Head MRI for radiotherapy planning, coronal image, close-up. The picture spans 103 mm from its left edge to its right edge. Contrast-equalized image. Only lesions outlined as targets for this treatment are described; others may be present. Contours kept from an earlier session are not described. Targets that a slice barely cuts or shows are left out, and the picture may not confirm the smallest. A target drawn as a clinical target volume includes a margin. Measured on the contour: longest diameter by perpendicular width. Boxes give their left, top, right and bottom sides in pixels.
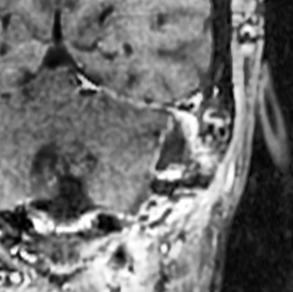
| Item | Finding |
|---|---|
| Target | surgical cavity in the left cerebellar hemisphere, 32 x 22 mm, box left=139, top=181, right=190, bottom=203; box left=148, top=100, right=205, bottom=180 |